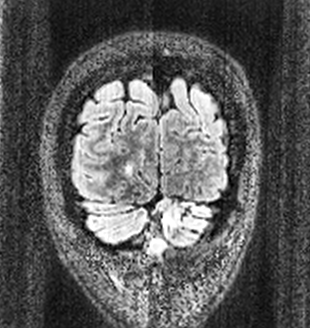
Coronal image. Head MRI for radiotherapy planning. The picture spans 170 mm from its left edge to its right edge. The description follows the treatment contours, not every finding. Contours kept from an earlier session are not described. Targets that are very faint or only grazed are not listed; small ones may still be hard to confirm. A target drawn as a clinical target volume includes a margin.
A resection cavity of 26 x 16 mm lies in the left posterior fossa.